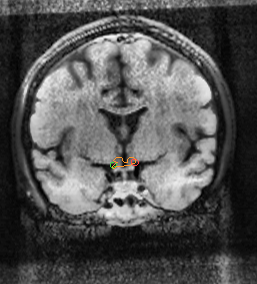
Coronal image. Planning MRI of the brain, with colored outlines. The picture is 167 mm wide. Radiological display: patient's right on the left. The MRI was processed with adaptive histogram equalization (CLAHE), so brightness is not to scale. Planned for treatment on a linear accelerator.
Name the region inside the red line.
The left optic tract.
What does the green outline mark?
The right optic tract.
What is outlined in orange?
The optic chiasm.